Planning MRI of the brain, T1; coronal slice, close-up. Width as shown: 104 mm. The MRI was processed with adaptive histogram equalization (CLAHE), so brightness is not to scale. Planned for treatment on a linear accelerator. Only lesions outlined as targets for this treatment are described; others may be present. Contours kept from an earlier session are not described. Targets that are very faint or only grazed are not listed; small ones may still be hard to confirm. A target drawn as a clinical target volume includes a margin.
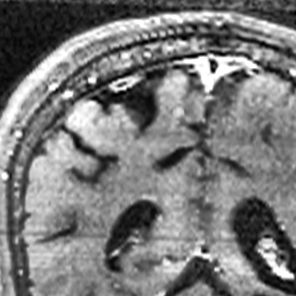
{"target": "metastasis in the right frontal lobe, 4 mm"}